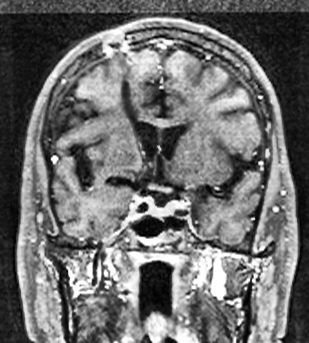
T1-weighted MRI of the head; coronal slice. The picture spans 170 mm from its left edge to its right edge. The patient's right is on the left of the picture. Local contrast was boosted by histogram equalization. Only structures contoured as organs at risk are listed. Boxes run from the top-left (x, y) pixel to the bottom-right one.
Position of the optic chiasm: box (147, 187) to (173, 194).